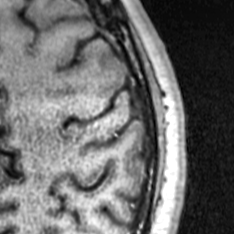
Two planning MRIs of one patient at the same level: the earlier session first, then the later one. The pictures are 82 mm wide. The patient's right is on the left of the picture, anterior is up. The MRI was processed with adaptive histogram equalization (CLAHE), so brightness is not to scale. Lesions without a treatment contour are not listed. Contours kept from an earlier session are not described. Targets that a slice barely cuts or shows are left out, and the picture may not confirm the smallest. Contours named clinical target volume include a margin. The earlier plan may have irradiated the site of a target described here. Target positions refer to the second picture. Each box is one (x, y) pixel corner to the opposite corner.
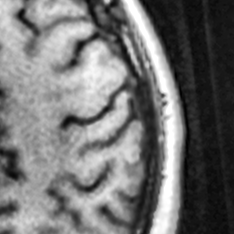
- Target on the later scan only: a metastasis in the left supramarginal gyrus, 7 x 6 mm, position box (123, 144) to (139, 164).